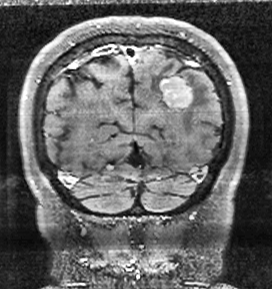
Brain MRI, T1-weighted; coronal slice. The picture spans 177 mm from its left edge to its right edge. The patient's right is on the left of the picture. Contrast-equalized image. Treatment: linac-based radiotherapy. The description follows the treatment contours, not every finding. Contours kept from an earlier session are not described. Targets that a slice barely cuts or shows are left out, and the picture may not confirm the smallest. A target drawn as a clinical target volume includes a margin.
Findings: There is a metastasis in the left precuneus, 25 x 19 mm.
Impression: Metastasis in the left precuneus.